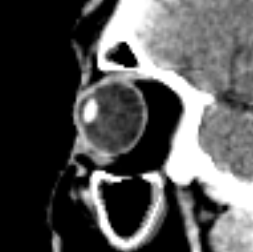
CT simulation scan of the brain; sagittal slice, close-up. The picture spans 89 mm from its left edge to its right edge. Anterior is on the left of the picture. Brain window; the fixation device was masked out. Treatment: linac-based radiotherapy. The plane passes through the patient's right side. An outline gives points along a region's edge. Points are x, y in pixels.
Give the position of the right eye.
outline (110, 72) (141, 87) (152, 124) (131, 152) (102, 158) (73, 136) (70, 102) (84, 81)
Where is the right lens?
outline (88, 99) (99, 99) (100, 107) (97, 116) (93, 118) (94, 122) (91, 125) (85, 125) (81, 120) (81, 112)
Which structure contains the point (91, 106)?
The right lens.